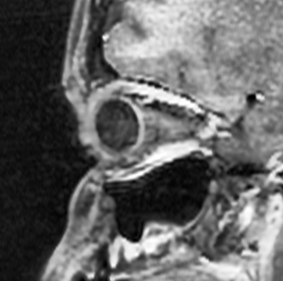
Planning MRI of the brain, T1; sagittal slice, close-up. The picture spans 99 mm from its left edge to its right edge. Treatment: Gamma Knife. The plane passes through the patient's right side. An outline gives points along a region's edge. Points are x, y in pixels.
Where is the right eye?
outline 102,97 130,99 145,115 144,146 123,163 98,161 81,143 82,114